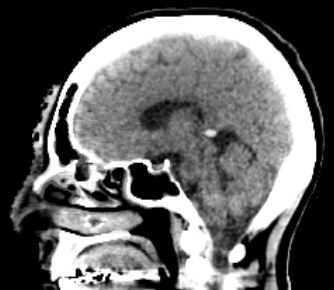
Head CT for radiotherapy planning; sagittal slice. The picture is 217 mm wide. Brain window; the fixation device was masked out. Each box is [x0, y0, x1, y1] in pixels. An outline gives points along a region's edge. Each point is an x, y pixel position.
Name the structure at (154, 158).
The optic chiasm.
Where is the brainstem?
box [177, 141, 225, 224]
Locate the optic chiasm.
outline 157,153 160,154 156,160 155,161 150,161